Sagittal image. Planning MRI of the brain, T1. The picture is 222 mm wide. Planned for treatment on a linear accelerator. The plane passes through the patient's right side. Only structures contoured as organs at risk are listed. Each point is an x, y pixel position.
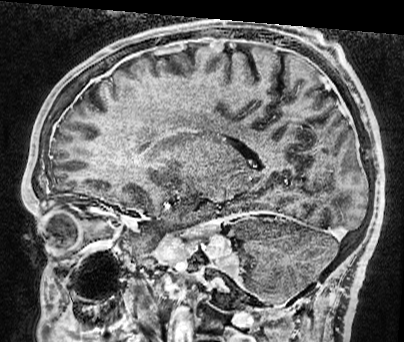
Findings: Position of the right optic nerve: (101, 230). Right eye: (65, 231).